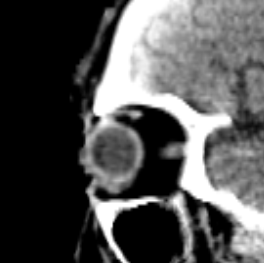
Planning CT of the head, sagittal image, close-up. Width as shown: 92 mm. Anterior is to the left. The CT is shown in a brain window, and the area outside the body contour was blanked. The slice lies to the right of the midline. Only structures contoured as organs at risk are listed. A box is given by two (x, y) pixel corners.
The right eye is at box (81, 119)-(150, 188).